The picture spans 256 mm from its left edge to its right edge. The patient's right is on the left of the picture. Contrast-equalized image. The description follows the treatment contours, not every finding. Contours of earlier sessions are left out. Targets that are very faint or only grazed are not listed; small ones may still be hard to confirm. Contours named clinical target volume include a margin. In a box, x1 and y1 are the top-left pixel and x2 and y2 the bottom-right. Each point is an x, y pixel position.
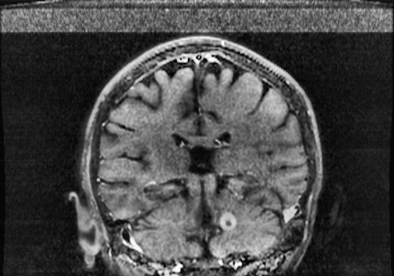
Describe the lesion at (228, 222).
A metastasis in the left cerebellar hemisphere measures 13 x 11 mm.
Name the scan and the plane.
Brain MRI, T1-weighted; coronal slice.